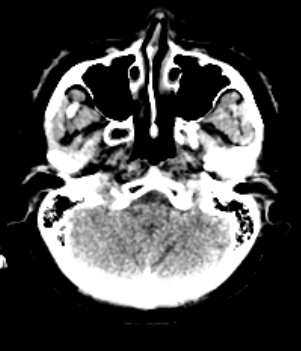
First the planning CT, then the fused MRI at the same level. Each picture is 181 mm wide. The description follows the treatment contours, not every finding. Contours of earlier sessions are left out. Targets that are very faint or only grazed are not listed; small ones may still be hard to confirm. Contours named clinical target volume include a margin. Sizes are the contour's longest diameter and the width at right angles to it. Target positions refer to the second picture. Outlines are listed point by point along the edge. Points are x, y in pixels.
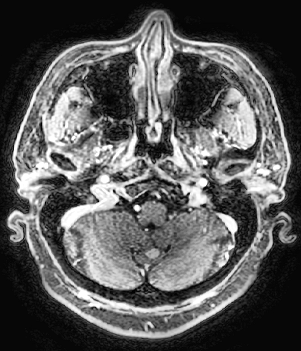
Findings: There is a metastasis in the left cerebellar hemisphere, 8 x 6 mm, at outline 153,247 158,247 161,250 158,257 150,257 148,255 148,250.